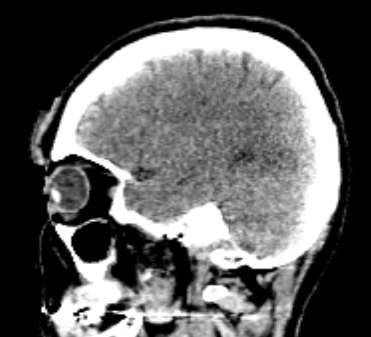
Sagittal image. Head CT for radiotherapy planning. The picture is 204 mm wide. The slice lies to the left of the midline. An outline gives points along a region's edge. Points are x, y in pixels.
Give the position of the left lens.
outline 51,181 56,181 59,185 59,192 53,196 47,194 45,190 45,186
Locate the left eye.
outline 62,164 77,166 92,183 90,205 69,219 48,211 38,195 45,175
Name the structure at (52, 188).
The left lens.